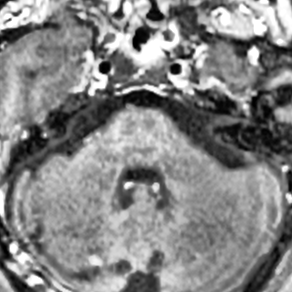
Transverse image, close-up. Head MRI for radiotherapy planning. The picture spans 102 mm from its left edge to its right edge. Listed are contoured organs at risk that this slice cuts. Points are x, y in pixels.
- Brainstem: (133, 137).